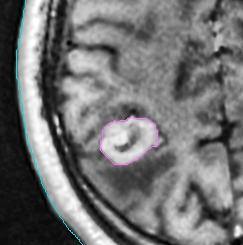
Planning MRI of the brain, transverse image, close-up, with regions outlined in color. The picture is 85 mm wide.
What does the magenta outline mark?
The gross tumor volume (GTV) of a metastasis in the right posterior parietal lobe.
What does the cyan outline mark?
The external contour of the head.